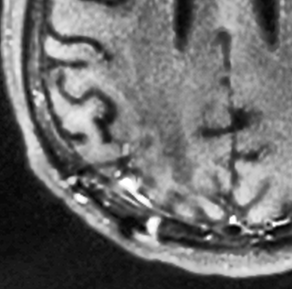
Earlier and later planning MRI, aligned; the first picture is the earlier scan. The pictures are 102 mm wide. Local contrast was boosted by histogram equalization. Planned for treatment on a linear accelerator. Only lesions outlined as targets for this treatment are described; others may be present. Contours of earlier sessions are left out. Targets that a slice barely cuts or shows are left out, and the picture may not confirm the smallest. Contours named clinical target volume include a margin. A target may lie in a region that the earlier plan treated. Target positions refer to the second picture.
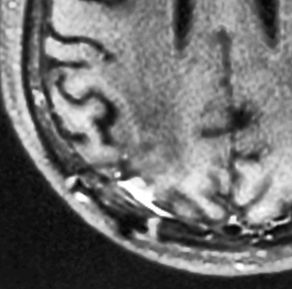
Findings: On the later scan a metastasis in the right parietal lobe was outlined as a target, 8 x 6 mm; it was not a target in the earlier plan.